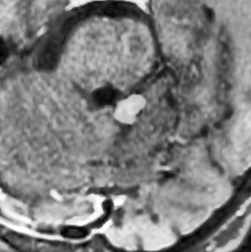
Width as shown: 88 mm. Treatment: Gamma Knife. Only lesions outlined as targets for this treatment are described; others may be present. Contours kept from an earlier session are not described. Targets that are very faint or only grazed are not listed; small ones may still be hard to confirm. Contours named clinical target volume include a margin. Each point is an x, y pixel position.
T1-weighted brain MRI for radiotherapy planning, transverse image, close-up. A metastasis in the left cerebellar hemisphere measures 11 x 8 mm; position: (128, 110).